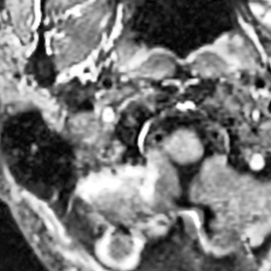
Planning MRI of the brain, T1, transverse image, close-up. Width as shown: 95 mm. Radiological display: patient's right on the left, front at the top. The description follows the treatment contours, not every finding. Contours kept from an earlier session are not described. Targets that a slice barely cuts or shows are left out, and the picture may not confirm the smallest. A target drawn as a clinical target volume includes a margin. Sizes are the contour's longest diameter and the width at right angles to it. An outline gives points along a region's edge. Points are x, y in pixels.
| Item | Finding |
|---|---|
| Target | resection cavity in the right posterior fossa, 15 x 12 mm, outline 148,160 161,170 155,202 141,198 122,177 126,169 144,167 |